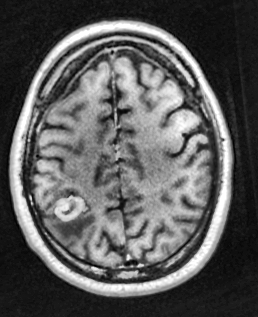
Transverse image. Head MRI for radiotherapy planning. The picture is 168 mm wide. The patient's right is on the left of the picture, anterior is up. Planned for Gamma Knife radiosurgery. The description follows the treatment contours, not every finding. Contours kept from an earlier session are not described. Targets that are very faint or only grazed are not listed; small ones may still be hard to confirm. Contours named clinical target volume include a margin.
A metastasis of 21 x 15 mm lies in the right posterior parietal lobe.